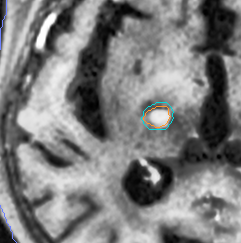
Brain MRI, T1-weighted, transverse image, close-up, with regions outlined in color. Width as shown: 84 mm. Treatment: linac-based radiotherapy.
- Orange: the gross tumor volume (GTV) of a metastasis in the right internal capsule.
- Cyan: the planning target volume (PTV).
- Blue: the external contour of the head.